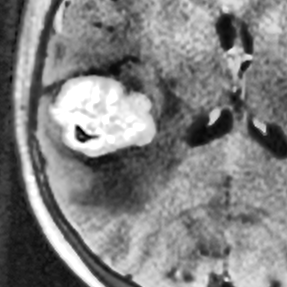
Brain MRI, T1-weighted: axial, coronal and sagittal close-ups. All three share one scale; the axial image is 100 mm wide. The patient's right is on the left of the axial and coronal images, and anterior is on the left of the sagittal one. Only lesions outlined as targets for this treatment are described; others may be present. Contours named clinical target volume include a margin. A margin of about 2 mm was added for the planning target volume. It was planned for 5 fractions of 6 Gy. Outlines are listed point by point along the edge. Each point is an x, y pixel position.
Axial: 37 mm across and 28 mm from front to back.
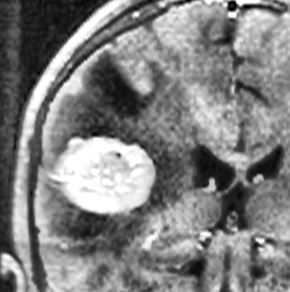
Coronal: 38 mm wide and 29 mm high.
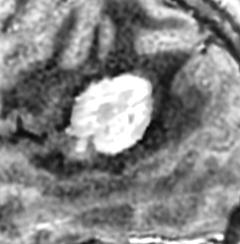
Sagittal: 29 mm from front to back and 29 mm high, outline 127,74 152,85 152,122 144,138 117,156 99,154 89,139 76,151 68,127 77,97 101,79.
- Target: a metastasis on the right, 38 x 31 x 30 mm (transverse, anteroposterior, craniocaudal), 13.9 mL.